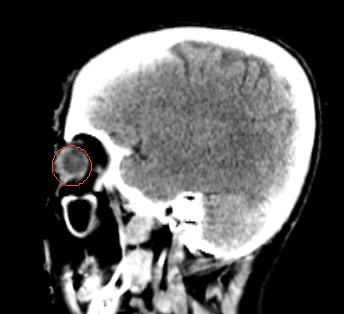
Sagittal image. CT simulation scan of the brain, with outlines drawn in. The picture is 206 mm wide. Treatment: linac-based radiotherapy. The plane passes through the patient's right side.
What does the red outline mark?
The right eye.